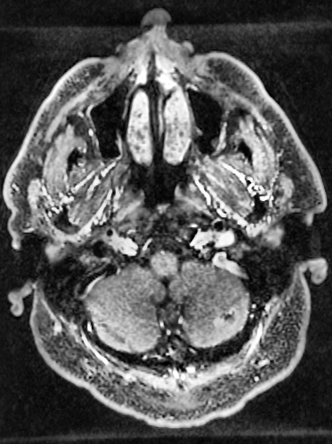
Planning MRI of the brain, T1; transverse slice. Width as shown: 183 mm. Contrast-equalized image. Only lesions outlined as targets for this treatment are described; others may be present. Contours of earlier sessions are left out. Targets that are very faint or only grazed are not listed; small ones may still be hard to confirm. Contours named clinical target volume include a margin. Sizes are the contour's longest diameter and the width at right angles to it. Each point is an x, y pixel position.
Findings: There is a metastasis in the left cerebellar hemisphere, 15 x 12 mm, at (225, 320).
Impression: Metastasis in the left cerebellar hemisphere.